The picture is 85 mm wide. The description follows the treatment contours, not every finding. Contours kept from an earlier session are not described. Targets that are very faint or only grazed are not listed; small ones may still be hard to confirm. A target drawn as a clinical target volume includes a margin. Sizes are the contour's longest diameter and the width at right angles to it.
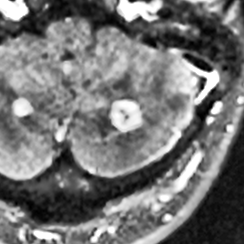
Findings: Axial image, close-up. Planning MRI of the brain, T1. There is a metastasis in the right cerebellar hemisphere, 8 x 7 mm. A metastasis in the left cerebellar hemisphere measures 13 mm.
Impression: 2 targets described on this slice.